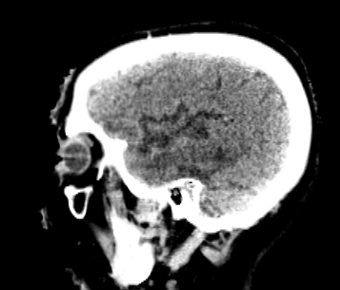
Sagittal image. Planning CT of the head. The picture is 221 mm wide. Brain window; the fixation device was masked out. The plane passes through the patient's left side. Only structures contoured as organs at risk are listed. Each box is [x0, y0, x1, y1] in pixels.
Findings: Left eye: box [60, 140, 92, 174].